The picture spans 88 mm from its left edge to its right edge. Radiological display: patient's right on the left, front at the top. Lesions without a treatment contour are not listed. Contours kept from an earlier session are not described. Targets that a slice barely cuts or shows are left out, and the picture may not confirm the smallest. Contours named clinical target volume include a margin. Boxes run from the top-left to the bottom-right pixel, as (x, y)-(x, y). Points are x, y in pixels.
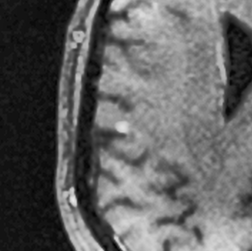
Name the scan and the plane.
T1-weighted MRI of the head, axial image, close-up.
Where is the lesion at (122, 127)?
In the right frontoparietal region, a metastasis of 4 mm.